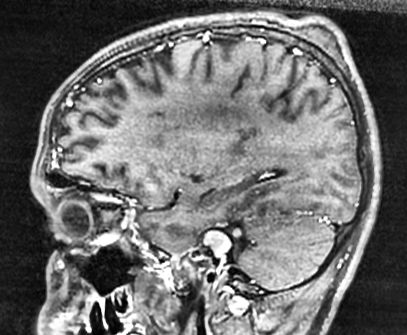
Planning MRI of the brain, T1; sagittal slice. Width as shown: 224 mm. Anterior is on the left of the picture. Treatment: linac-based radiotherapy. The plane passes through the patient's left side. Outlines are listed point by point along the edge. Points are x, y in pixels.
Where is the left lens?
outline (58, 217) (67, 221) (65, 233) (55, 229)
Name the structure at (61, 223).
The left lens.
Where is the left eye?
outline (65, 197) (87, 203) (93, 213) (93, 233) (83, 248) (65, 243) (51, 223) (54, 205)